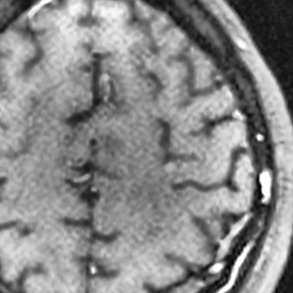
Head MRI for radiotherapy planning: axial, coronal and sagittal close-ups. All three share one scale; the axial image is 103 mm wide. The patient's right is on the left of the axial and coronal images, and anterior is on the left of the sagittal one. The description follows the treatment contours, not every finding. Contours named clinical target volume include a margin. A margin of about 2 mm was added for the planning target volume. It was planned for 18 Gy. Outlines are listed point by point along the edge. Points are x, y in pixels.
Axial: 4 mm across and 4 mm from front to back.
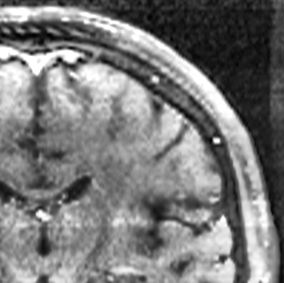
Coronal: 3 mm wide and 2 mm high, outline (114, 133) (122, 133) (123, 138) (117, 139) (113, 136).
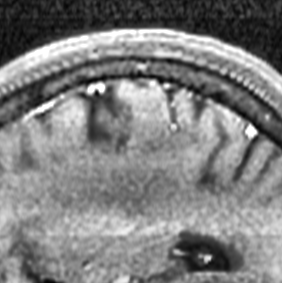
Sagittal: 3 mm from front to back and 2 mm high.
Findings: Target: a metastasis in the left frontal lobe, 4 x 4 x 2 mm (transverse, anteroposterior, craniocaudal), 0.015 mL.